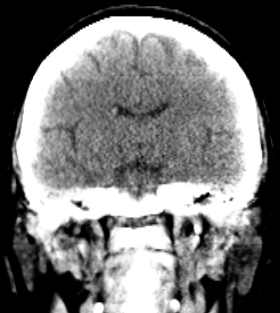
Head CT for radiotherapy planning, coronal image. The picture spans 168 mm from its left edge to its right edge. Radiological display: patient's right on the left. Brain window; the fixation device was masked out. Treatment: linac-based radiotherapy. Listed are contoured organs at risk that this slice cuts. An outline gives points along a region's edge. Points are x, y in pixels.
- Position of the brainstem: outline 122,143 132,144 139,151 145,150 151,144 174,147 174,154 156,169 157,183 154,186 148,189 132,189 122,183 121,174 124,169 108,154 108,148, except outline 140,154 145,157 147,169 133,169 134,160.